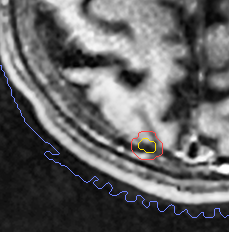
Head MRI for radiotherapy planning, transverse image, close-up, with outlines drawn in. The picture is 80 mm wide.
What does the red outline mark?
The combined planning target volume of several targets.
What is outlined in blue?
The external contour of the head.
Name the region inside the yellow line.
The gross tumor volume (GTV) of a metastasis in the right parietal region.